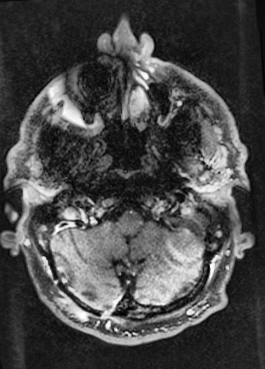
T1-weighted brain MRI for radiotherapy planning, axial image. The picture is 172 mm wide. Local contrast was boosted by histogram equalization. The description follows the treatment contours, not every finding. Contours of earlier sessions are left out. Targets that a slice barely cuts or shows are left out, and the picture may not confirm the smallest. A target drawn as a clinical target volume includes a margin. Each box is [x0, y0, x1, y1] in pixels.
A surgical cavity in the right cerebellar hemisphere measures 46 x 18 mm; position: box [54, 266, 114, 312].